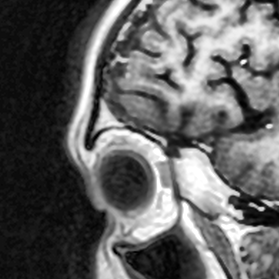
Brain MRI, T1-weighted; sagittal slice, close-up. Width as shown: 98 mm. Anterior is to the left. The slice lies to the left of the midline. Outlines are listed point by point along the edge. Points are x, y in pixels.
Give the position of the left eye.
outline (120, 146) (150, 152) (164, 172) (162, 201) (141, 221) (113, 221) (90, 198) (93, 163)